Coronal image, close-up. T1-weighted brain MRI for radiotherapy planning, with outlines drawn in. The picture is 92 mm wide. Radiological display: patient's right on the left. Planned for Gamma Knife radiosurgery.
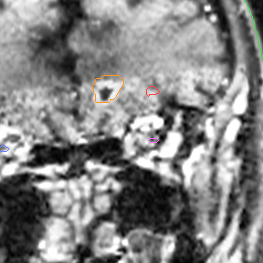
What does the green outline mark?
The external contour of the head.
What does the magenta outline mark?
The left optic nerve.
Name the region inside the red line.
The gross tumor volume (GTV) of a metastasis in the left frontal lobe.
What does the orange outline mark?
The gross tumor volume (GTV) of a metastasis in the left frontal lobe.
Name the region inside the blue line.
The right optic nerve.